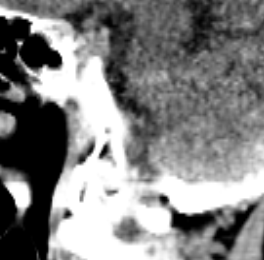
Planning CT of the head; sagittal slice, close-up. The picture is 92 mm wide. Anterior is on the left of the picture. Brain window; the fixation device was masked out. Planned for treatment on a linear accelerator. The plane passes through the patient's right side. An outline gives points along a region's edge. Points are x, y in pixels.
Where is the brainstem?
outline 137,16 182,16 191,22 176,60 179,119 169,128 158,125 152,111 131,105 122,83 132,20